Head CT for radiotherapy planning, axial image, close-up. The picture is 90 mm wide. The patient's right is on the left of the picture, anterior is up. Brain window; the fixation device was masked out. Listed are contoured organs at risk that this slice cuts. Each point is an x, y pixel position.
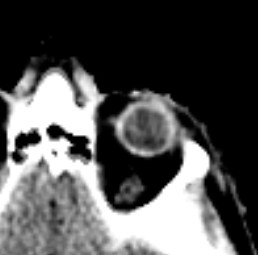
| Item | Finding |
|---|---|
| Left eye | (146, 126) |